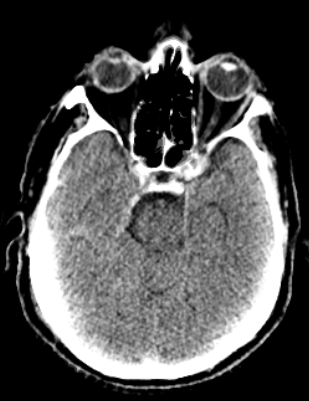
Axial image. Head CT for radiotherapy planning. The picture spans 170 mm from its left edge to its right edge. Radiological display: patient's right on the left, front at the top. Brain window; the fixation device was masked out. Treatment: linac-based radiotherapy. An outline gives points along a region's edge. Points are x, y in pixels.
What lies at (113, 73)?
The right eye.
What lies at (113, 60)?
The right lens.
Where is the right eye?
outline 108,50 127,53 138,67 133,89 118,98 98,93 90,80 93,59
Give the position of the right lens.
outline 113,58 120,61 119,63 109,63 108,61
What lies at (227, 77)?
The left eye.